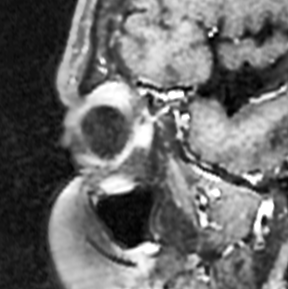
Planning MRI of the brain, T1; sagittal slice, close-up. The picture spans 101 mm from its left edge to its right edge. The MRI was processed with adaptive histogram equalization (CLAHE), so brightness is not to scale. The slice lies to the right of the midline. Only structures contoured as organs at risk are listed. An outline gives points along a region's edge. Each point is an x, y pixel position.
The right eye is at outline (93, 106) (115, 113) (128, 134) (124, 155) (106, 169) (82, 166) (67, 144) (70, 121).